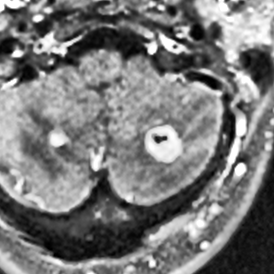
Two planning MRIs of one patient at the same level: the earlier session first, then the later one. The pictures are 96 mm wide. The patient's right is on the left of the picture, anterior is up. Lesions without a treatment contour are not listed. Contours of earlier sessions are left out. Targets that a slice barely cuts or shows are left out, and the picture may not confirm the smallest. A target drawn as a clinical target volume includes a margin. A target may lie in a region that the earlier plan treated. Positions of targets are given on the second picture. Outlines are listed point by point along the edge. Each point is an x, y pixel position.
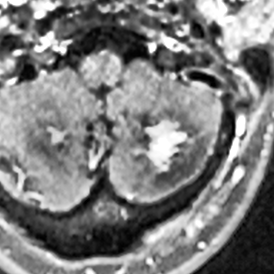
The site in the right cerebellar hemisphere was outlined in both sessions: 0.22 mL earlier, 0.21 mL on the later scan, where it measures 7 x 6 mm, position outline (52, 124) (64, 129) (62, 142) (53, 142) (50, 138) (50, 125). On the later scan the metastasis in the left cerebellar hemisphere was outlined again, 18 x 14 mm, position outline (168, 114) (188, 126) (192, 134) (183, 142) (177, 158) (166, 168) (150, 158) (150, 127). Its outlined volume was 1.0 mL in the earlier plan and is 1.4 mL now.